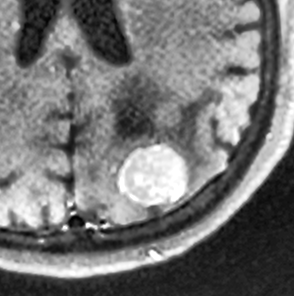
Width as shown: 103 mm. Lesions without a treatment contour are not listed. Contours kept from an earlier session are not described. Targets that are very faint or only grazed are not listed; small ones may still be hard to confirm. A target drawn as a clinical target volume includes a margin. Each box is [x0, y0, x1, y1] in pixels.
- T1-weighted brain MRI for radiotherapy planning, axial image, close-up.
- There is a metastasis in the left precuneus, 25 x 23 mm, at box [120, 147, 189, 206].